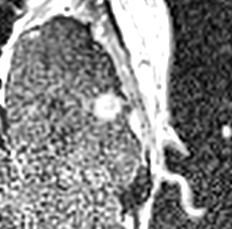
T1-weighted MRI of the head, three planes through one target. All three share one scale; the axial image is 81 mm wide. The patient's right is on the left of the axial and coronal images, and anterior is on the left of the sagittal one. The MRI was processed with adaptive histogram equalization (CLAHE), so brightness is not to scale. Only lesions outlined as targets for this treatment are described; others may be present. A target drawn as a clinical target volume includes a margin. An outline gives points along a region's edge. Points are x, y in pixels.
Axial: 12 mm across and 11 mm from front to back.
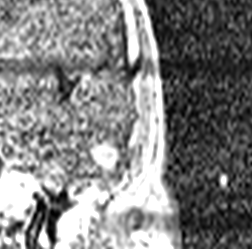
Coronal: 12 mm wide and 9 mm high.
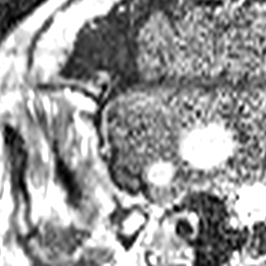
Sagittal: 11 mm from front to back and 9 mm high, outline 154,161 172,161 176,166 176,178 170,187 157,187 148,182 145,171.
Findings: The metastasis on the left measures 12 mm from side to side, 11 mm from front to back and 9 mm in height, with a volume of 0.60 mL.